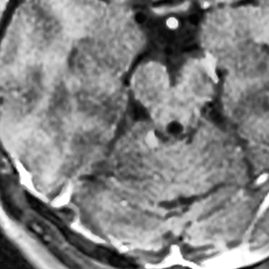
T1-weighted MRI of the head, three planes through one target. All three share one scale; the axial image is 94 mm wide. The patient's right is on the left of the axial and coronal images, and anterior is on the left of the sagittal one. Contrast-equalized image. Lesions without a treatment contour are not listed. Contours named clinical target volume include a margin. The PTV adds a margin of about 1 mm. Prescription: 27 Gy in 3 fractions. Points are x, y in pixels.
Axial: 7 mm across and 8 mm from front to back, (152, 140).
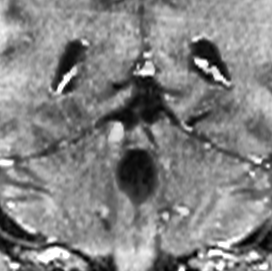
Coronal: 6 mm wide and 7 mm high.
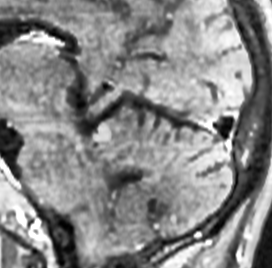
Sagittal: 7 mm from front to back and 7 mm high, (103, 138).
Target: a metastasis in the right cerebellar hemisphere, 7 x 8 x 7 mm (transverse, anteroposterior, craniocaudal), 0.16 mL. It lies 1 mm from the brainstem.